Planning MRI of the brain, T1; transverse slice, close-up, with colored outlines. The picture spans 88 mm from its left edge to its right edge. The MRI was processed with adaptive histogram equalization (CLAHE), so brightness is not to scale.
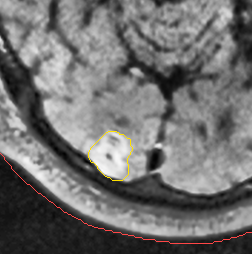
{"yellow": "the gross tumor volume (GTV) of a metastasis in the right occipital lobe", "red": "the external contour of the head"}